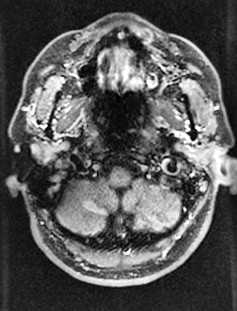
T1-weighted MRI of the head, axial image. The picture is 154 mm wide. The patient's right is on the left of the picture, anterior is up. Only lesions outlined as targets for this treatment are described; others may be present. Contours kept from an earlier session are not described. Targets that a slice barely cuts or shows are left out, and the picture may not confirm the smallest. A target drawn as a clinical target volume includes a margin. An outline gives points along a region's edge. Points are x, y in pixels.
There is a metastasis in the right cerebellar hemisphere, 18 x 7 mm, at outline 86,199 94,199 100,207 105,207 108,214 93,212 84,205.